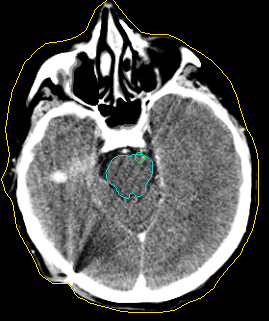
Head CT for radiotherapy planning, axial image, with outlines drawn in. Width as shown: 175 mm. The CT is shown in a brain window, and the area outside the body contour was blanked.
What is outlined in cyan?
The brainstem.
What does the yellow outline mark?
The external contour of the head.
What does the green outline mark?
The gross tumor volume (GTV) of a metastasis in the brainstem.